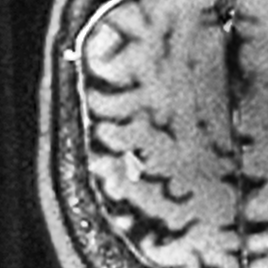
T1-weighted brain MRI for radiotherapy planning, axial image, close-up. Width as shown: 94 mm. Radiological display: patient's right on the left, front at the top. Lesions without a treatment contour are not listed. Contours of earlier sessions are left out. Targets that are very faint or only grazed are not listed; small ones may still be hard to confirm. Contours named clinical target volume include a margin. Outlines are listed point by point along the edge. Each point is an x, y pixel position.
A metastasis in the right precentral gyrus, 10 x 7 mm: outline 125,157 132,157 143,170 137,171 137,180 131,184 125,183.